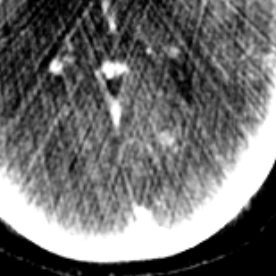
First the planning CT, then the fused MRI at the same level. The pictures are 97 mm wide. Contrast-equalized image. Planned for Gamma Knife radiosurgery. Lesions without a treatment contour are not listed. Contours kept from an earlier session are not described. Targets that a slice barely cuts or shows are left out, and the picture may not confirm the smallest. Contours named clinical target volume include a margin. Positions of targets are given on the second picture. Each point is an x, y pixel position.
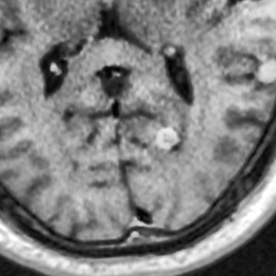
A metastasis in the left occipital lobe measures 8 mm; position: (166, 137).